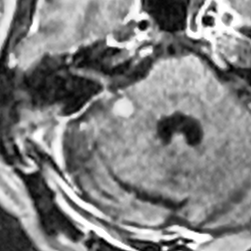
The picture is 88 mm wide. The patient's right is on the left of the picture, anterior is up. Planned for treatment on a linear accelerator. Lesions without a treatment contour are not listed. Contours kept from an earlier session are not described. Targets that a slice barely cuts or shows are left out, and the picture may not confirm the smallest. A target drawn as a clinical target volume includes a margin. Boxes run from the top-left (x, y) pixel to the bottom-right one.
T1-weighted brain MRI for radiotherapy planning, transverse image, close-up. There is a metastasis in the right cerebellar hemisphere, 6 mm, at box (115, 99) to (132, 115).